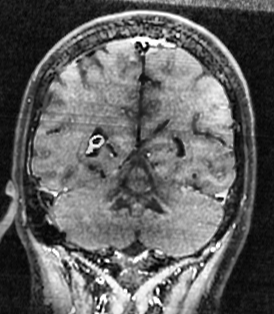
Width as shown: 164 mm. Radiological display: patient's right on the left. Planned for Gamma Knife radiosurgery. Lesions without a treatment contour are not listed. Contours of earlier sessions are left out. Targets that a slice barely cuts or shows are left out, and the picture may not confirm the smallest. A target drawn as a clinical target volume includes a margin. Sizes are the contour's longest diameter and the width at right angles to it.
Findings: T1-weighted brain MRI for radiotherapy planning; coronal slice. On the left, a metastasis of 4 mm.
Impression: Metastasis on the left.